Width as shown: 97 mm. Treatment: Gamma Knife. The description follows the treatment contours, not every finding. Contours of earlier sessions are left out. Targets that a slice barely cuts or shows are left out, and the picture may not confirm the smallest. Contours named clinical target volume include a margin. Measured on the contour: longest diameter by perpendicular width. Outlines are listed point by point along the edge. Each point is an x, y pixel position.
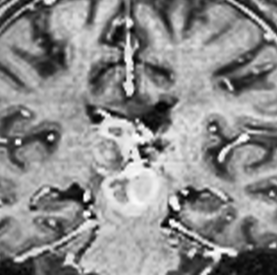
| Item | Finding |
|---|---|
| Study | T1-weighted MRI of the head, coronal image, close-up |
| Target | tumor, 35 x 24 mm, outline 109,118 134,125 130,135 140,152 165,154 155,172 161,190 139,217 107,199 93,158 95,131 |